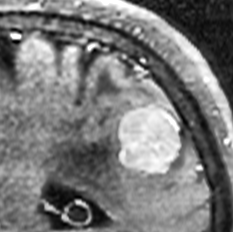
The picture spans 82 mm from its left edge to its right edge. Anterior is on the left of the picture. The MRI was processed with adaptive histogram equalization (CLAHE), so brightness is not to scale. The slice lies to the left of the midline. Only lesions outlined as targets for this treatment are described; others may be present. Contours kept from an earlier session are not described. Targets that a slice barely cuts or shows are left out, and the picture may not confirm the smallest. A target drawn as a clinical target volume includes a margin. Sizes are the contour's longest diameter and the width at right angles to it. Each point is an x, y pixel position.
- T1-weighted brain MRI for radiotherapy planning, sagittal image, close-up.
- A metastasis in the left precuneus measures 25 x 22 mm; position: (149, 139).